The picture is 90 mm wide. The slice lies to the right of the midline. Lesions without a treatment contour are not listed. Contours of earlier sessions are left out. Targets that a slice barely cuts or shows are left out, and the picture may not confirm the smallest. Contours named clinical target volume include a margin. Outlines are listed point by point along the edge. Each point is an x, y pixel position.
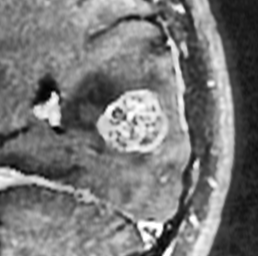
- Planning MRI of the brain, T1; sagittal slice, close-up.
- There is a metastasis in the right parieto-occipital region, 25 x 22 mm, at outline (149, 89) (170, 117) (164, 141) (151, 152) (127, 152) (105, 141) (97, 122) (108, 107) (132, 91).